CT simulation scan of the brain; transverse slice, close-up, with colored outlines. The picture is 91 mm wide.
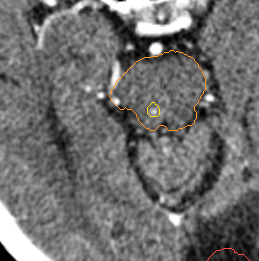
- Yellow: the gross tumor volume (GTV) of a metastasis in the brainstem.
- Red: the contour of a metastasis in the left occipital lobe, treated in an earlier session.
- Orange: the brainstem.